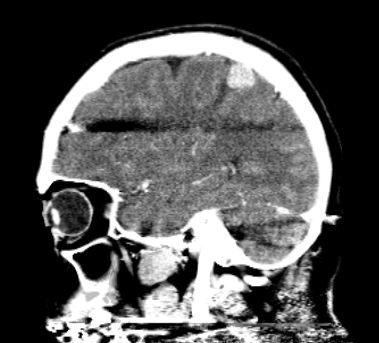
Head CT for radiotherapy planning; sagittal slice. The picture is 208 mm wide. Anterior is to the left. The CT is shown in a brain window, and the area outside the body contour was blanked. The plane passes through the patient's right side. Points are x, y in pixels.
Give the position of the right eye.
(68, 210)
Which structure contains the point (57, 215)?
The right lens.
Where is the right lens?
(57, 215)